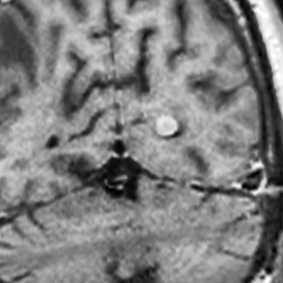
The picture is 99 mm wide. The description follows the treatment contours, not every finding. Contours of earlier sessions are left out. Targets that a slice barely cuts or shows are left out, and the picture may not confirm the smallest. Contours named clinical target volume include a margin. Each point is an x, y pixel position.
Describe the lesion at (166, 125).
There is a metastasis in the left occipital lobe, 8 mm.
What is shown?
Planning MRI of the brain, coronal image, close-up.